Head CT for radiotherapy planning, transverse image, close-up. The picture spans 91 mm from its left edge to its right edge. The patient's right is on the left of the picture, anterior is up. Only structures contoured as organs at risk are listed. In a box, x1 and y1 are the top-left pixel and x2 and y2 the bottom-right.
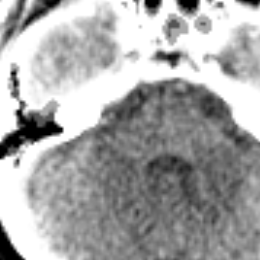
- Position of the brainstem: box x1=130 y1=89 x2=215 y2=154.